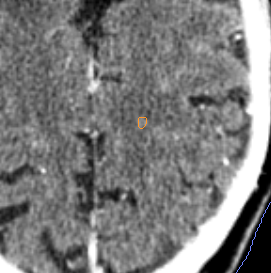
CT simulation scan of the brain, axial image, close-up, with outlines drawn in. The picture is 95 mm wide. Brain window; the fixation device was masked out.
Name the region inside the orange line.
The gross tumor volume (GTV) of a metastasis in the left frontal lobe.
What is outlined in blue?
The external contour of the head.